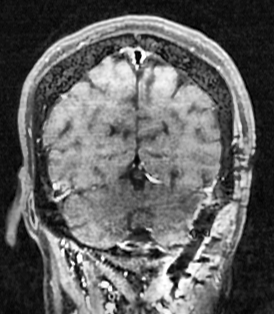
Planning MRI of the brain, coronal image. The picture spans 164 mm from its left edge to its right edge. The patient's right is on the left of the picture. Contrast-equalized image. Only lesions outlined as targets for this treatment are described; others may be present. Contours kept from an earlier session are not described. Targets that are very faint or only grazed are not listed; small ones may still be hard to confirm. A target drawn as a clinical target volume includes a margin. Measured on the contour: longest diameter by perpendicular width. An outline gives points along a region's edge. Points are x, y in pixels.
A resection cavity in the left cerebellar hemisphere measures 28 x 20 mm; position: outline 186,232 213,233 205,241 178,242 185,236; outline 209,195 224,206 217,217 215,228 211,231 185,231 188,228 187,219 192,217 197,209 196,203 201,197; outline 206,182 213,182 214,183 214,186 212,187 203,187 202,185 206,185 207,185 205,184.